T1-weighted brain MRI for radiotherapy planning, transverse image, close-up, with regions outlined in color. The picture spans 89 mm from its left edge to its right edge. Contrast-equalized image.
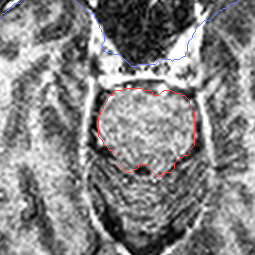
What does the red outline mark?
The brainstem.
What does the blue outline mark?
The brain.